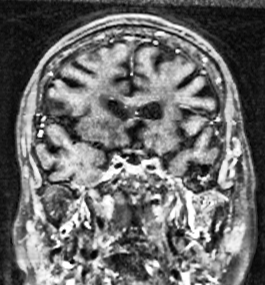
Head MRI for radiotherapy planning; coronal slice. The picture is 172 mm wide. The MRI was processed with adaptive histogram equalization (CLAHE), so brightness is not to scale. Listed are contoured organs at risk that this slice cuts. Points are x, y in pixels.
- Position of the optic chiasm: (139, 151).